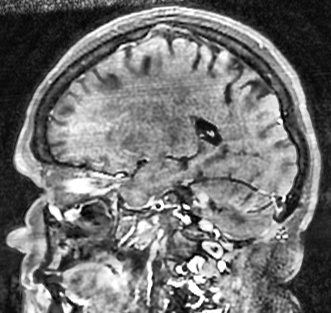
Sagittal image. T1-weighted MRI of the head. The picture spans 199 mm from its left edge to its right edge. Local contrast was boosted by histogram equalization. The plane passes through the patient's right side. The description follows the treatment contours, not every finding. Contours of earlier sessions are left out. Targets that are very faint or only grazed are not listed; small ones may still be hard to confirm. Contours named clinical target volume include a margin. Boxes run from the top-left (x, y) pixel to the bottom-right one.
Findings: A metastasis in the right cerebellar hemisphere measures 7 x 5 mm; position: box (198, 191) to (207, 203).
Impression: Metastasis in the right cerebellar hemisphere.